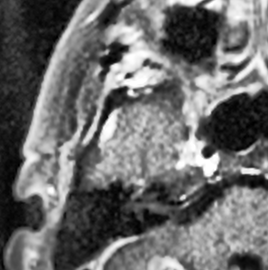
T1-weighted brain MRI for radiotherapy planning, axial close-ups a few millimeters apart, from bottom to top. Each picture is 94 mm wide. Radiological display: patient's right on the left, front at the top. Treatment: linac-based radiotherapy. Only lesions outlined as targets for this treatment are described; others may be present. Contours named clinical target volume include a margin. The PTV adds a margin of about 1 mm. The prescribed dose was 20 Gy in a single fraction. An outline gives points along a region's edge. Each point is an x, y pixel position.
Axial: 6 mm across and 10 mm from front to back.
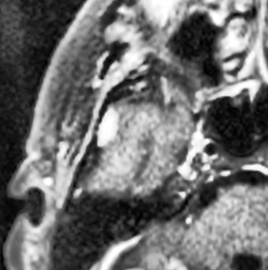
Axial: 7 mm across and 12 mm from front to back, outline 107,111 113,111 117,115 115,136 109,144 99,146 97,144 99,125 101,117.
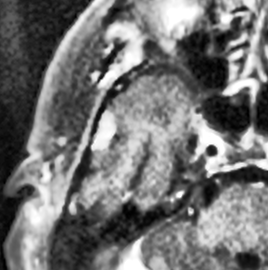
Axial: 8 mm across and 14 mm from front to back, outline 108,111 113,115 115,132 105,148 94,150 91,141 97,135 99,117.
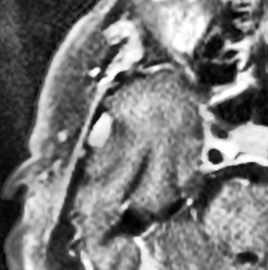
Axial: 7 mm across and 12 mm from front to back.
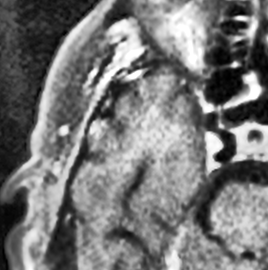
Axial: 4 mm across and 5 mm from front to back, outline 93,122 101,125 99,136 91,136 89,132 89,125.
Target: a metastasis in the right temporal lobe, 10 x 14 x 15 mm (transverse, anteroposterior, craniocaudal), 0.67 mL.